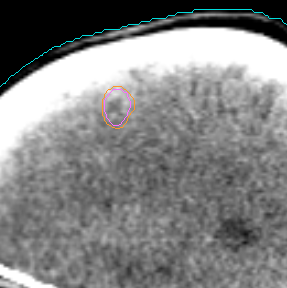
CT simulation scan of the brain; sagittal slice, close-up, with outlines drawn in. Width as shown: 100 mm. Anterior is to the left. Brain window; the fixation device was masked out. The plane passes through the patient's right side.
{"magenta": "the gross tumor volume (GTV) of a metastasis in the right frontal lobe", "orange": "the planning target volume (PTV)", "cyan": "the external contour of the head"}